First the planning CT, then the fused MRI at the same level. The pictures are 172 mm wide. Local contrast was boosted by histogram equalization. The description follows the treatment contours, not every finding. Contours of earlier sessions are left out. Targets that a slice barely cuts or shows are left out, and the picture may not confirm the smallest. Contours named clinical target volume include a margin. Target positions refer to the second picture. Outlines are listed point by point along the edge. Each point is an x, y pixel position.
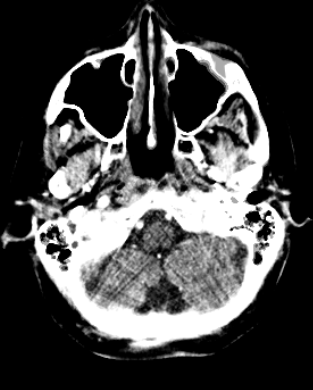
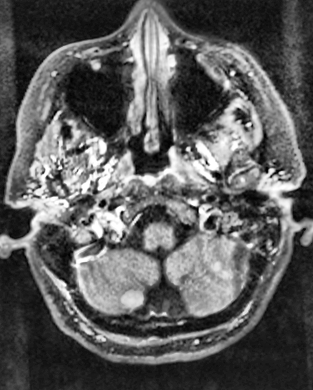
- A metastasis in the right cerebellar hemisphere measures 13 x 10 mm; position: outline 129,290 139,290 143,292 143,305 134,308 121,303 121,297.
- There is a metastasis in the left cerebellar hemisphere, 4 mm, at outline 211,264 218,264 218,269 212,270.